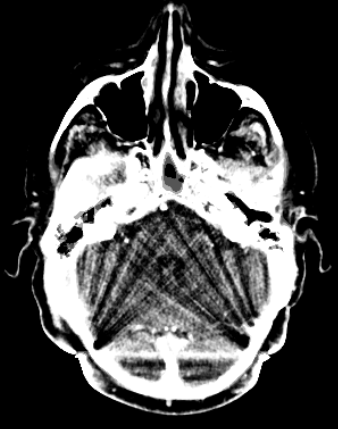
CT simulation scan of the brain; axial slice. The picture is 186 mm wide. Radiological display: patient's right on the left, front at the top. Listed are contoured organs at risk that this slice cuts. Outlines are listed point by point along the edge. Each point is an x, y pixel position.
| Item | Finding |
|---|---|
| Brainstem | outline 161,215 180,216 191,223 200,237 193,255 167,252 145,258 141,252 141,230 152,218 |